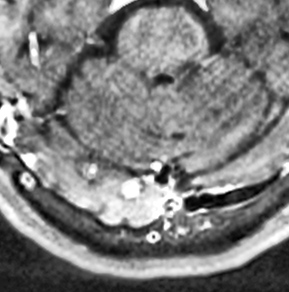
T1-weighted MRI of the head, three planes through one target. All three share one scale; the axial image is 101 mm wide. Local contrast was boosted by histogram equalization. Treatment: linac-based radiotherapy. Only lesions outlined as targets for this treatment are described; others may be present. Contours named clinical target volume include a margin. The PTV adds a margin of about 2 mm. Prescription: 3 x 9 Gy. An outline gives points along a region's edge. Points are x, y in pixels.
Axial: 5 mm across and 7 mm from front to back, outline (134, 175) (140, 178) (140, 195) (128, 196) (125, 187).
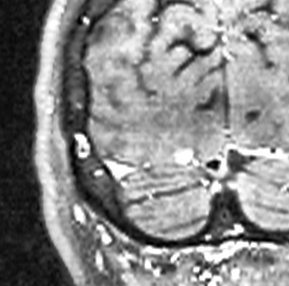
Coronal: 6 mm wide and 6 mm high, outline (183, 149) (194, 154) (189, 169) (177, 166) (177, 155).
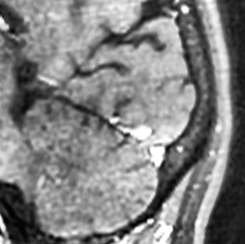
Sagittal: 7 mm from front to back and 6 mm high.
Findings: The metastasis in the right occipital lobe measures 6 mm from side to side, 8 mm from front to back and 6 mm in height, with a volume of 0.11 mL.